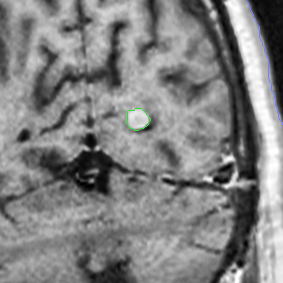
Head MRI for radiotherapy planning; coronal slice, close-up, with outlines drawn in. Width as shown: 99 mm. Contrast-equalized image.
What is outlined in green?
The gross tumor volume (GTV) of a metastasis in the left occipital lobe.
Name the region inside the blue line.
The external contour of the head.